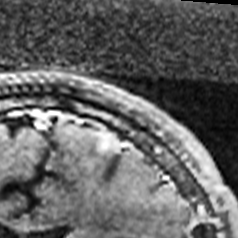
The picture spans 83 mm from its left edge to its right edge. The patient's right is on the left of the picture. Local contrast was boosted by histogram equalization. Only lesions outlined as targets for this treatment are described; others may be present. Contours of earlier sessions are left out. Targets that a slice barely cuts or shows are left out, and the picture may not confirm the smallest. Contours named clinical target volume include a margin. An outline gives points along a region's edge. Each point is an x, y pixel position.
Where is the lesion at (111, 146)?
A metastasis of 11 x 9 mm lies in the left frontal lobe.
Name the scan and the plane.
Brain MRI, T1-weighted; coronal slice, close-up.